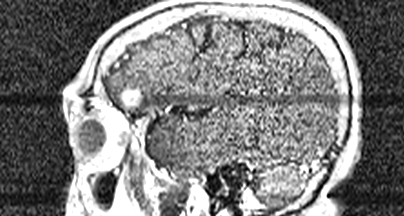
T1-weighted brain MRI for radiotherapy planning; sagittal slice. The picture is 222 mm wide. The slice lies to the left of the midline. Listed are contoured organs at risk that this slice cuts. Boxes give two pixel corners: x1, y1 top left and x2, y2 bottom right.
Left eye: box x1=70 y1=116 x2=111 y2=157.